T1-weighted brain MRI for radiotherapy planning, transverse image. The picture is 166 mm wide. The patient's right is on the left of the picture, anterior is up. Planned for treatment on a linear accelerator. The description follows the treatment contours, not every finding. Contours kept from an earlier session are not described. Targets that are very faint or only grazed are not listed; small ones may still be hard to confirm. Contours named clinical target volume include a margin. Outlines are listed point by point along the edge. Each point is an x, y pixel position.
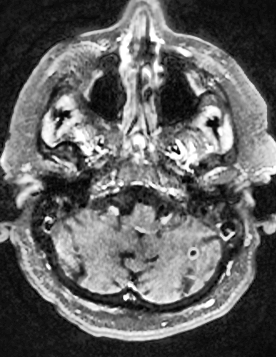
{"target": "metastasis in the left cerebellar hemisphere, 9 x 7 mm, outline 191,246 197,246 199,248 201,254 198,259 192,259 189,256 188,252"}